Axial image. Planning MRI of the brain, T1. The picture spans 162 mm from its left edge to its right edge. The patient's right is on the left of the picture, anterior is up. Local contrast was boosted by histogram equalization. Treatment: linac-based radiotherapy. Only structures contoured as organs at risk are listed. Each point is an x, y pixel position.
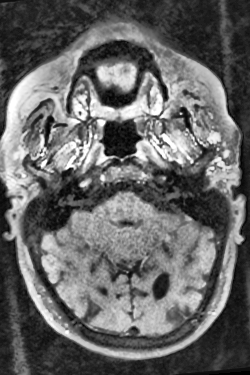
Findings: Brainstem: (128, 205).